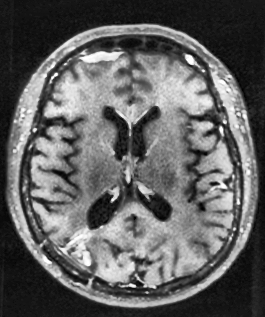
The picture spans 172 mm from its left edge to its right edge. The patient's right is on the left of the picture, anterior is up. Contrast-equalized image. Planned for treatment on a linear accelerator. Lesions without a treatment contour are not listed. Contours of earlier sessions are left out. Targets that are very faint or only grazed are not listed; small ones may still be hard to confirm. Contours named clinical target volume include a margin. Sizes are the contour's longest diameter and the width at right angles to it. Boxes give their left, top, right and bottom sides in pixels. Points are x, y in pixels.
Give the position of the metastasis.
A metastasis in the right frontal lobe, 26 x 7 mm: box left=83, top=52, right=122, bottom=61.
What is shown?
T1-weighted MRI of the head; transverse slice.